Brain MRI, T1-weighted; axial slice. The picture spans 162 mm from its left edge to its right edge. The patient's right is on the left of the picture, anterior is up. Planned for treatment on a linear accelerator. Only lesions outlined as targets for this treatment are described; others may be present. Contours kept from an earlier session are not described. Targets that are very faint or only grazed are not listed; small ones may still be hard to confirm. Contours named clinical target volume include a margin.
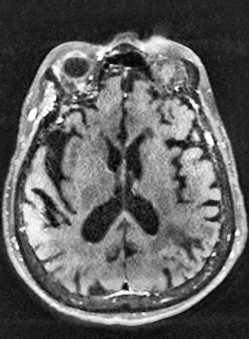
- A metastasis in the left parietal lobe measures 10 mm.